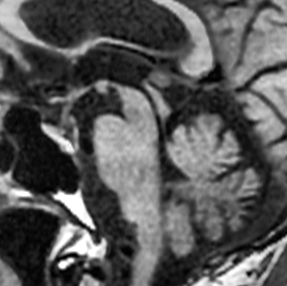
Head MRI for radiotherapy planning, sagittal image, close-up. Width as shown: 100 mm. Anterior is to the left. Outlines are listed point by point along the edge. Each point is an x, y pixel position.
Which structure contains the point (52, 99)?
The optic chiasm.
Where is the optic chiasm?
outline 49,96 57,96 58,101 54,105 46,105
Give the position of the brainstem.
outline 107,85 149,88 167,111 163,127 147,98 154,128 154,180 162,212 162,238 152,257 136,252 124,225 123,206 108,192 93,144 96,120 121,114